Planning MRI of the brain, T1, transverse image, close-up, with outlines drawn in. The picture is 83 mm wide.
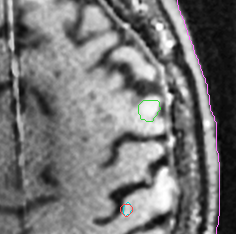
{"green": "the gross tumor volume (GTV) of a metastasis in the left frontal lobe", "cyan": "the contour of a metastasis in the left precentral gyrus, treated in an earlier session", "red": "the prescription isodose surface of an earlier Gamma Knife session (16 Gy, 80% line)", "magenta": "the external contour of the head"}